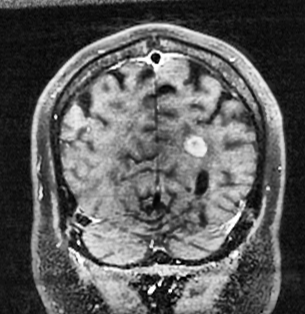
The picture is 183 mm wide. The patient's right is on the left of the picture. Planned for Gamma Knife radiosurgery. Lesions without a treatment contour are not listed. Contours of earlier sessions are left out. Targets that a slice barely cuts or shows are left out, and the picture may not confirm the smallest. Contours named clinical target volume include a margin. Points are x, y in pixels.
Findings: T1-weighted MRI of the head, coronal image. A metastasis in the left parietal lobe, 15 x 12 mm: (195, 144).
Impression: Metastasis in the left parietal lobe.